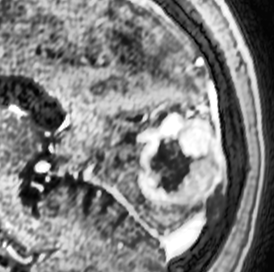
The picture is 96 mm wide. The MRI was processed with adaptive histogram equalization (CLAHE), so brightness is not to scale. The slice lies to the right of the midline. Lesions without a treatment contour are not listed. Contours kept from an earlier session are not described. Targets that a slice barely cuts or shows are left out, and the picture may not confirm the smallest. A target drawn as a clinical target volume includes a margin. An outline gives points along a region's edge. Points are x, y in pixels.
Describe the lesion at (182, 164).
A metastasis of 38 x 34 mm lies in the right parieto-occipital region.
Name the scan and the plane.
Brain MRI, T1-weighted; sagittal slice, close-up.